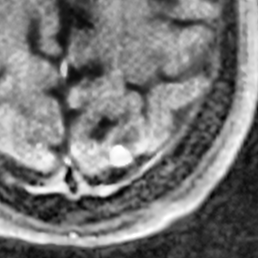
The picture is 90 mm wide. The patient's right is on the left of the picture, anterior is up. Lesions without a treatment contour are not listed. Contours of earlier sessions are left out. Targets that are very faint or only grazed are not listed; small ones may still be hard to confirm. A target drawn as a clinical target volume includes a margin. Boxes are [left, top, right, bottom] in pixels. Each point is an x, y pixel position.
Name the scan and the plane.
Head MRI for radiotherapy planning; axial slice, close-up.
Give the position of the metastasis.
There is a metastasis in the left frontal lobe, 9 mm, at box [109, 145, 132, 170].